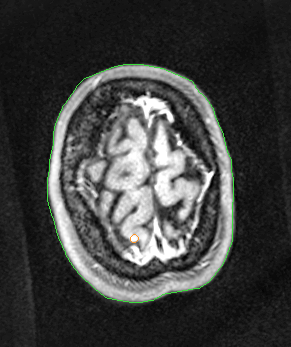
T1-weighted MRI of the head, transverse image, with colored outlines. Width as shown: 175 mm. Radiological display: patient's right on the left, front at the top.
- Orange: the gross tumor volume (GTV) of a metastasis in the right frontoparietal region.
- Green: the external contour of the head.